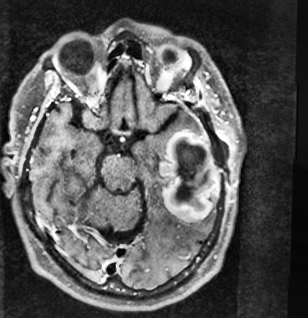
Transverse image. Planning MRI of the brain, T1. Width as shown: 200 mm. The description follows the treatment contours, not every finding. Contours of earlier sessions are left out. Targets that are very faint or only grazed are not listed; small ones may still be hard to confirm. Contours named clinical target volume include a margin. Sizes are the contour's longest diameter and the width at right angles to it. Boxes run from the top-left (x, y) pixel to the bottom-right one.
Findings: A clinical target volume in the left temporal lobe, 63 x 42 mm: box (157, 130) to (222, 225). The optic chiasm appears in 2 pieces: box (110, 134) to (120, 138); box (124, 134) to (134, 139). The right eye is at box (60, 34) to (97, 71). The brainstem is at box (101, 156) to (138, 194).
Impression: Clinical target volume in the left temporal lobe.